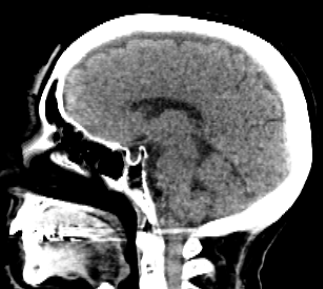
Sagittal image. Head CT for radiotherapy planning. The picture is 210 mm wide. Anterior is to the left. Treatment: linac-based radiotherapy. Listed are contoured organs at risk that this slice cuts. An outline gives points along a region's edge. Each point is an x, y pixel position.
- Position of the brainstem: outline (157, 133) (192, 139) (196, 146) (196, 167) (190, 177) (184, 229) (169, 228) (165, 194) (152, 177) (156, 156) (163, 151) (156, 142).